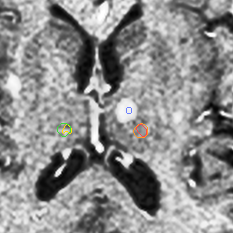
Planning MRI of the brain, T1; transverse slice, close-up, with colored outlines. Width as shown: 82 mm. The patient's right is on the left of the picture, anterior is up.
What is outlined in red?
The contour of a metastasis in the left deep gray matter region, treated in an earlier session.
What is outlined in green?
A prescription isodose surface of an earlier Gamma Knife session.
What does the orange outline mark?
A prescription isodose surface of an earlier Gamma Knife session.
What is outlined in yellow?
The contour of a metastasis in the right deep gray matter region, treated in an earlier session.
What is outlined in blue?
The contour of a metastasis in the left deep gray matter region, which the earlier plan also has.